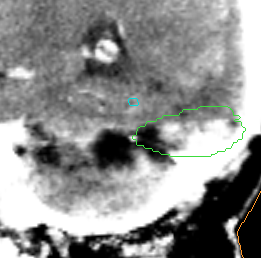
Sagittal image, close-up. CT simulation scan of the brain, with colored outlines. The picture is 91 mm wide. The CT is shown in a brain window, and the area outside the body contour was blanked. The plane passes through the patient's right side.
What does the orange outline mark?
The external contour of the head.
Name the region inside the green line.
The target contour of a resection cavity on the right.
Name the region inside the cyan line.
The gross tumor volume (GTV) of a metastasis in the right temporo-occipital region.